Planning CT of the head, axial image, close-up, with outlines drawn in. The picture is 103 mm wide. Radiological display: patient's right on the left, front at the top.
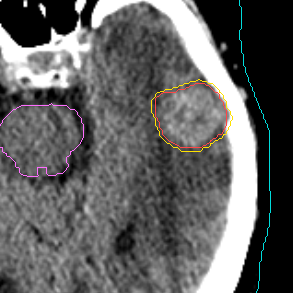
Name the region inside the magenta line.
The brainstem.
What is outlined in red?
The gross tumor volume (GTV) of a metastasis in the left temporal lobe.
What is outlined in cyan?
The external contour of the head.
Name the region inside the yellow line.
The combined planning target volume of several targets.